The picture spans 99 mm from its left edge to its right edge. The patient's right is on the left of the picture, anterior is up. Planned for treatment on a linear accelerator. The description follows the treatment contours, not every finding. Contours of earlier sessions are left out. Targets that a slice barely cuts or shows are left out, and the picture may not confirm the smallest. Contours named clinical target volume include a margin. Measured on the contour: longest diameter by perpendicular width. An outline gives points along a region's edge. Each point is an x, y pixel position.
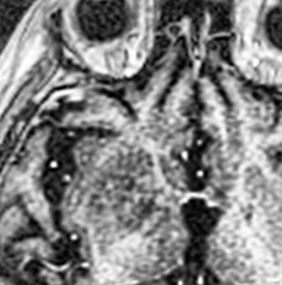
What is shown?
T1-weighted brain MRI for radiotherapy planning, transverse image, close-up.
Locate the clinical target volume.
There is a clinical target volume on the right, 56 x 34 mm, at outline 140,86 156,86 163,100 163,124 170,131 163,177 173,194 173,215 156,233 117,240 89,212 86,167.